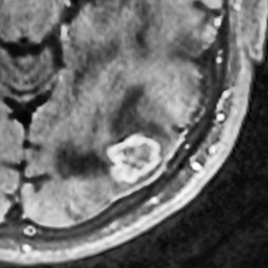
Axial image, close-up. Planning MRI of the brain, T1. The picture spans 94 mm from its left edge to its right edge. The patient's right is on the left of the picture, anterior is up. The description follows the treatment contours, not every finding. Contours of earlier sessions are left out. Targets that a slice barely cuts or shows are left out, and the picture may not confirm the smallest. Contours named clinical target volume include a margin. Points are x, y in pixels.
A metastasis on the left measures 19 x 15 mm; position: (129, 161).